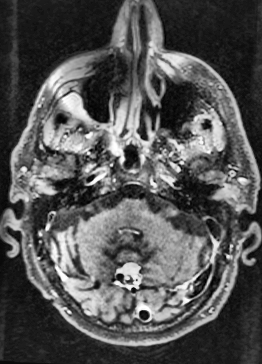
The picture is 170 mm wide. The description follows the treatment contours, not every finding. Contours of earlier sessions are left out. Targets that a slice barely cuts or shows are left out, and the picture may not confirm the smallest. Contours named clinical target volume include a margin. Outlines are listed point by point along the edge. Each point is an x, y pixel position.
Findings: Transverse image. T1-weighted MRI of the head. There is a metastasis in the cerebellum, 21 x 16 mm, at outline (126, 266) (134, 266) (140, 270) (140, 286) (131, 294) (113, 288) (116, 285) (115, 275) (122, 272).
Impression: Metastasis in the cerebellum.